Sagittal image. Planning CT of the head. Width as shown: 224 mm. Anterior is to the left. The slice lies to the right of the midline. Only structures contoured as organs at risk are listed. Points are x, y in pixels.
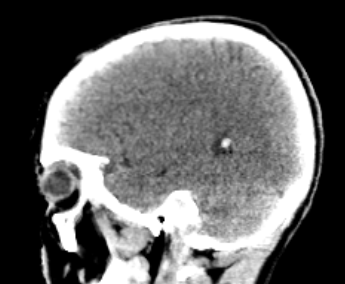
Right eye: (56, 182). The right lens is at (47, 189).